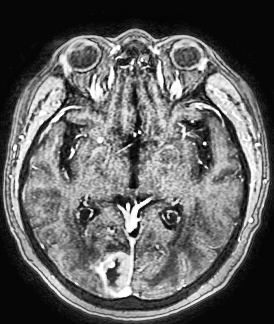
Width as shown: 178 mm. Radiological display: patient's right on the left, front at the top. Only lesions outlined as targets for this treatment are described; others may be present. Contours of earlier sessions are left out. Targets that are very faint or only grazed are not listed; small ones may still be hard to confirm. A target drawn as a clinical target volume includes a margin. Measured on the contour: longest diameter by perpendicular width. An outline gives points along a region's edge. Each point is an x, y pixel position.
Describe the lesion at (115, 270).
A metastasis of 31 x 29 mm lies in the right parieto-occipital region.
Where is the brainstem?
outline (116, 158) (128, 168) (139, 168) (151, 158) (164, 162) (166, 180) (150, 188) (144, 197) (122, 197) (107, 188) (101, 173) (101, 164)
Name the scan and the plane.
Brain MRI, T1-weighted, axial image.
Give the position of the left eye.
outline (181, 40) (194, 42) (200, 49) (199, 65) (190, 73) (177, 72) (167, 61) (168, 48)